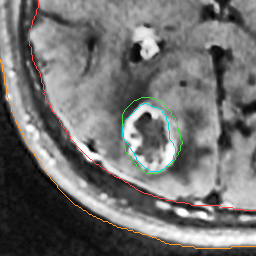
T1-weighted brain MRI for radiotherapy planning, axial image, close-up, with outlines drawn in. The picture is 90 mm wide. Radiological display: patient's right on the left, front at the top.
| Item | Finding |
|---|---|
| Green | the prescription isodose surface of an earlier Gamma Knife session (18 Gy, 50% line) |
| Cyan | the gross tumor volume (GTV) of a metastasis in the right parieto-occipital region |
| Red | the brain |
| Orange | the external contour of the head |